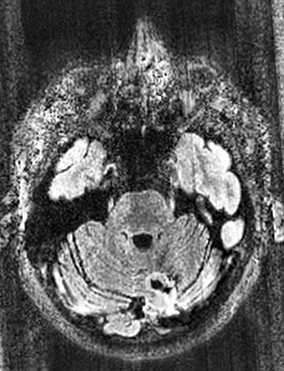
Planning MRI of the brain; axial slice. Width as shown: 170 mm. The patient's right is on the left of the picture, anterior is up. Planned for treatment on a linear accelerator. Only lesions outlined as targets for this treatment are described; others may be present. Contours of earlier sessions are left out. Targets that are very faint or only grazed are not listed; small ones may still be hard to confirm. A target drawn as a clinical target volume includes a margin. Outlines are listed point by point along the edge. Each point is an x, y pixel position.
There is a resection cavity in the left posterior fossa, 32 x 17 mm. Position of the brainstem: outline 141,191 157,191 165,197 175,218 175,228 169,233 133,235 118,231 111,224 118,200 126,193. Position of the left eye: outline 193,60 206,60 215,70 215,81 202,92 184,81 184,69. Position of the right eye: outline 80,64 95,66 100,74 100,85 88,95 74,92 69,85 70,70.